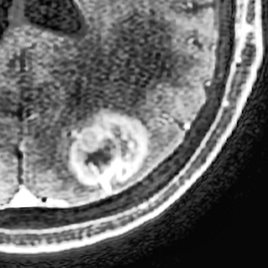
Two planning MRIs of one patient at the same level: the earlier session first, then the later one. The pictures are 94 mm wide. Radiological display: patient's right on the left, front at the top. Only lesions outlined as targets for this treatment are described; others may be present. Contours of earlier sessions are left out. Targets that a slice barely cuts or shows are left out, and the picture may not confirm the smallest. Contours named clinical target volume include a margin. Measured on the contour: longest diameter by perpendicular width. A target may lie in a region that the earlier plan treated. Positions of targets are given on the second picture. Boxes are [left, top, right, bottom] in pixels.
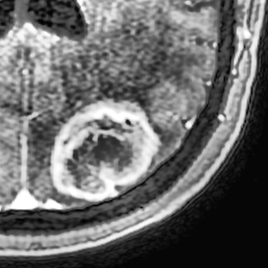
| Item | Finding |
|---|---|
| Target 1 | metastasis in the left parietal lobe, 40 x 31 mm, position box [52, 103, 158, 199], not a target earlier |